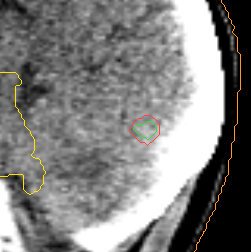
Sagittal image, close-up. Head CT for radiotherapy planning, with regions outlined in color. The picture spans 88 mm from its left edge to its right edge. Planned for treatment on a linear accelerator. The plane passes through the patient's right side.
- Green: the gross tumor volume (GTV) of a metastasis in the right occipital lobe.
- Red: the planning target volume (PTV).
- Yellow: the brainstem.
- Orange: the external contour of the head.